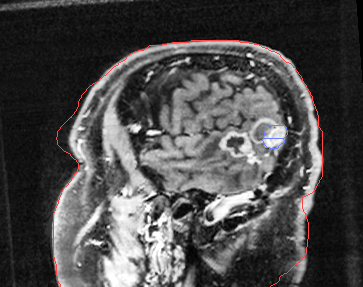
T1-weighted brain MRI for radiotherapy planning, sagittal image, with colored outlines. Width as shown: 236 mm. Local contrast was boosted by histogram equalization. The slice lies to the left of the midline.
- Blue: the gross tumor volume (GTV) of a metastasis in the left parietal lobe.
- Red: the external contour of the head.